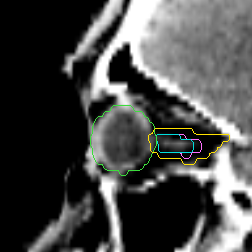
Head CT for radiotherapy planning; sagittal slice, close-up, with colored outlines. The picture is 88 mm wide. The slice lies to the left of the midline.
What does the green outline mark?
The left eye.
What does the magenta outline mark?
The optic apparatus.
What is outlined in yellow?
The planning risk volume of the optic apparatus, which adds a margin to it.
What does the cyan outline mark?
The left optic nerve.